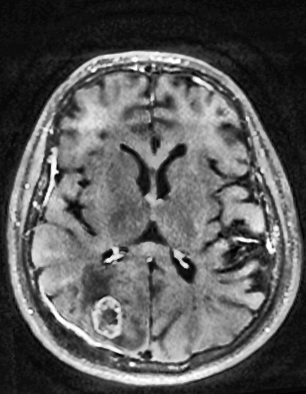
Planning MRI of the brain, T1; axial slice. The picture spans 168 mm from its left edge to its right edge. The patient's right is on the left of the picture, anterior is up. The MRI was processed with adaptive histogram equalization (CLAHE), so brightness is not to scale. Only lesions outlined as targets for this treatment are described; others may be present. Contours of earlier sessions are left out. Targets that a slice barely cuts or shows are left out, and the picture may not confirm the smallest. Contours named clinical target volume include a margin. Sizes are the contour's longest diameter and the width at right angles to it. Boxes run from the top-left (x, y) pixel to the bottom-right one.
- There is a metastasis in the right parieto-occipital region, 23 x 16 mm, at box (92, 296) to (122, 337).